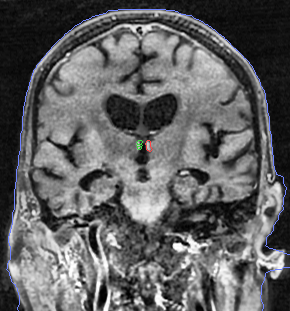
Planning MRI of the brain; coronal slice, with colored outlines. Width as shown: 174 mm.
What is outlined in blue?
The external contour of the head.
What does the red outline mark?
The gross tumor volume (GTV) of a tumor in or next to the ventricles.
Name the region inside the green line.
The gross tumor volume (GTV) of a tumor in or next to the ventricles.